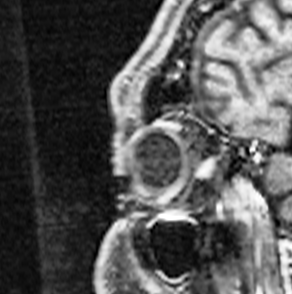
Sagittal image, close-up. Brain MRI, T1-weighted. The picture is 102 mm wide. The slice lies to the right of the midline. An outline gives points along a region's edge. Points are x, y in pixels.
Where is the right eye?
outline (139, 129) (167, 133) (183, 156) (172, 187) (150, 196) (132, 191) (116, 170) (118, 148)